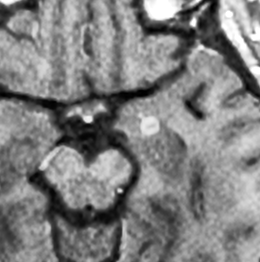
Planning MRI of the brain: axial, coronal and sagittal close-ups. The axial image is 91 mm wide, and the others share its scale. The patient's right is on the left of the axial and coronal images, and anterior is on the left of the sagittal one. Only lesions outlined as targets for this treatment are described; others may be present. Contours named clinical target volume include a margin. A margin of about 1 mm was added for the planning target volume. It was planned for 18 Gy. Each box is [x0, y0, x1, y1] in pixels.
Axial: 6 mm across and 5 mm from front to back.
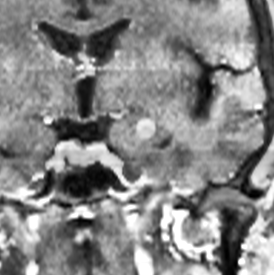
Coronal: 6 mm wide and 7 mm high, box [138, 119, 154, 139].
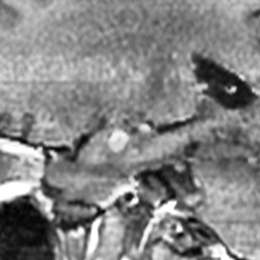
Sagittal: 6 mm from front to back and 7 mm high.
- The metastasis in the left temporal lobe measures 6 mm from side to side, 6 mm from front to back and 7 mm in height, with a volume of 0.13 mL.
- The left optic tract is 8 mm away.